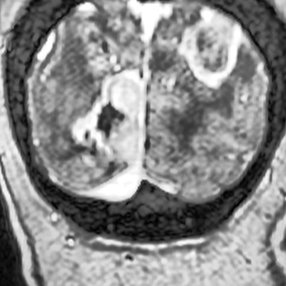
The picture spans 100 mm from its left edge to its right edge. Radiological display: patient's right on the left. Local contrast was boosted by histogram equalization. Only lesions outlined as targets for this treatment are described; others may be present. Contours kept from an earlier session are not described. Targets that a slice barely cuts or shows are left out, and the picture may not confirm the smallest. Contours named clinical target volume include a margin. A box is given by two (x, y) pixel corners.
Brain MRI, T1-weighted, coronal image, close-up. A metastasis in the right parieto-occipital region, 37 x 27 mm: box (72, 65)-(146, 165). A metastasis in the left parietal lobe measures 27 x 23 mm; position: box (181, 10)-(246, 85).